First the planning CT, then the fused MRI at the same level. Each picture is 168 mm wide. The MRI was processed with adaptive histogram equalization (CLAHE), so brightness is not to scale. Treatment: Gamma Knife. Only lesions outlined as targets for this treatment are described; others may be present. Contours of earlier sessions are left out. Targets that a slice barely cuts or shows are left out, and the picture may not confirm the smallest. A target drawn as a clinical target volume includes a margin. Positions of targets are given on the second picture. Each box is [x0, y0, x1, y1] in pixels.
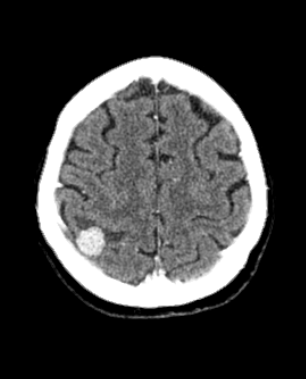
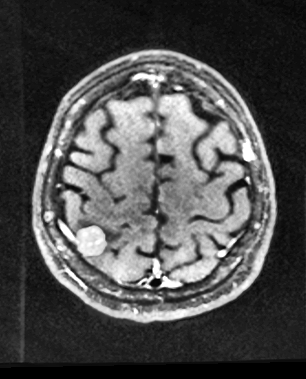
A metastasis in the right parietal lobe, 18 x 17 mm: box [77, 225, 107, 255].